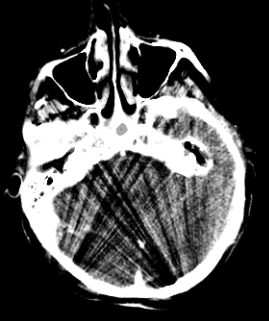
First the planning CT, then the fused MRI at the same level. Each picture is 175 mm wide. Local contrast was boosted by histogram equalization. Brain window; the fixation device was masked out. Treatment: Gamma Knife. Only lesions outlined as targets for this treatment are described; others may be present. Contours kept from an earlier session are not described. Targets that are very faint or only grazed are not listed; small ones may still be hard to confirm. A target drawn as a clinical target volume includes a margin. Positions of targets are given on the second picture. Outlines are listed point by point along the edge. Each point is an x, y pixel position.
The brainstem is at outline 137,154 151,165 153,183 126,193 108,188 105,168 110,161.
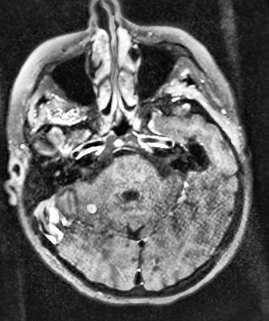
A metastasis in the right cerebellar hemisphere measures 8 mm; position: outline 90,203 94,203 97,207 95,214 89,214 87,211 87,205.